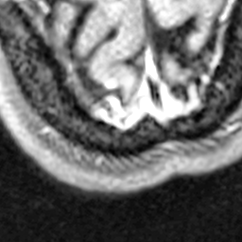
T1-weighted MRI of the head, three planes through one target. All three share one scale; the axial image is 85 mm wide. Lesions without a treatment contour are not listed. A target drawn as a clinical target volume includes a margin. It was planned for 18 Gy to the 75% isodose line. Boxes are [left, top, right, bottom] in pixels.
Axial: 4 mm across and 4 mm from front to back, box [107, 78, 118, 89].
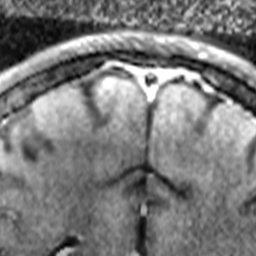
Coronal: 4 mm wide and 3 mm high, box [105, 79, 116, 87].
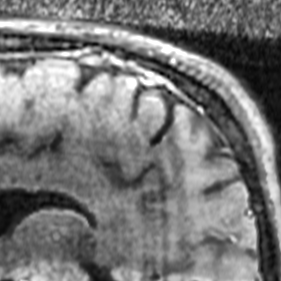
Sagittal: 4 mm from front to back and 3 mm high, box [126, 79, 137, 89].
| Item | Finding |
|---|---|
| Target | metastasis in the right frontoparietal region, 4 x 4 x 4 mm, 0.03 mL |